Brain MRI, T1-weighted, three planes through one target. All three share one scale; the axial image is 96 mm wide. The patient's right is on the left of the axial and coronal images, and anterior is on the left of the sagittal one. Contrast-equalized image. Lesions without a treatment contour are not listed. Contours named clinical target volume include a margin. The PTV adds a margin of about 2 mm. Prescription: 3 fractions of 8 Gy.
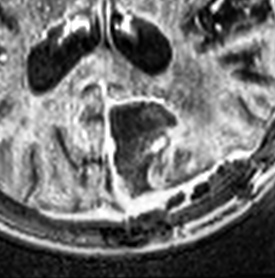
Axial: 32 mm across and 43 mm from front to back.
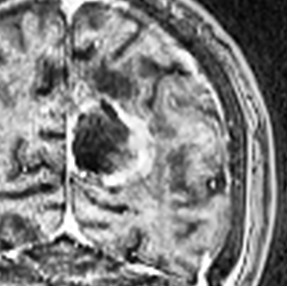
Coronal: 33 mm wide and 34 mm high.
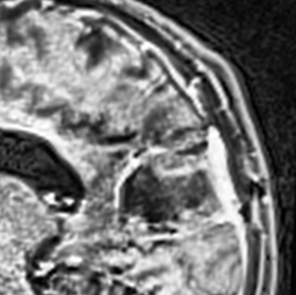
Sagittal: 47 mm from front to back and 37 mm high.
- The clinical target volume around a surgical cavity in the left parieto-occipital region measures 34 mm from side to side, 48 mm from front to back and 37 mm in height, with a volume of 27.0 mL.